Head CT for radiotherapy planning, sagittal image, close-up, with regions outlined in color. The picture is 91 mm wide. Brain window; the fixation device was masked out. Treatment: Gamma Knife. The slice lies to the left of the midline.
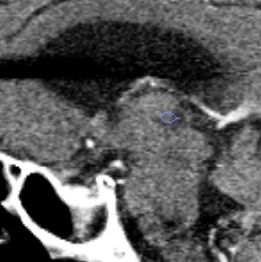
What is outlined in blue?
The gross tumor volume (GTV) of a tumor on the left.